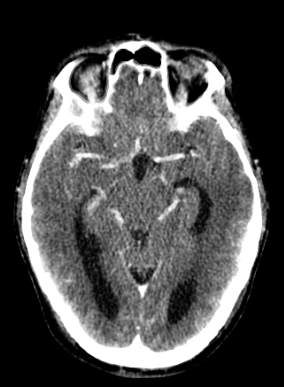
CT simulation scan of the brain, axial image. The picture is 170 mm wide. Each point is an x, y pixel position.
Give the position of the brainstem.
(141, 208)